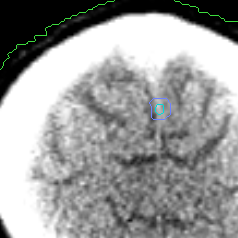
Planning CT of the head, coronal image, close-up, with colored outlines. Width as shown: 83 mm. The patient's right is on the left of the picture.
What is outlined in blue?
The combined planning target volume of several targets.
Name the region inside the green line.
The external contour of the head.
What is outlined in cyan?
The gross tumor volume (GTV) of a metastasis in the left paracentral lobule.